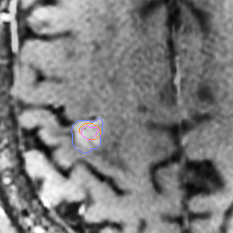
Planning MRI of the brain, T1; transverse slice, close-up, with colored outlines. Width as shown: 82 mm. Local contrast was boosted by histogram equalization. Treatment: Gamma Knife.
- Orange: the prescription isodose surface of an earlier Gamma Knife session (18 Gy, 60% line).
- Magenta: the contour of a metastasis in the right precentral gyrus, treated in an earlier session.
- Blue: the gross tumor volume (GTV) of a metastasis in the right precentral gyrus.